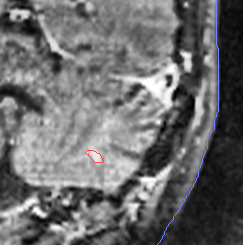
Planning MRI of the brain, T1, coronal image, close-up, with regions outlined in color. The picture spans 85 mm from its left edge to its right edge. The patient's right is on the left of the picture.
{"red": "the gross tumor volume (GTV) of a metastasis in the left cerebellar hemisphere", "blue": "the external contour of the head"}